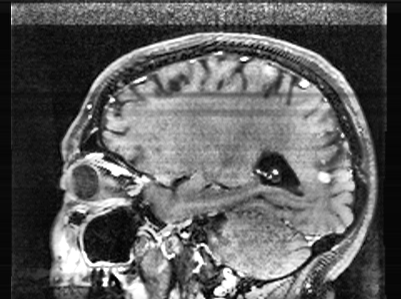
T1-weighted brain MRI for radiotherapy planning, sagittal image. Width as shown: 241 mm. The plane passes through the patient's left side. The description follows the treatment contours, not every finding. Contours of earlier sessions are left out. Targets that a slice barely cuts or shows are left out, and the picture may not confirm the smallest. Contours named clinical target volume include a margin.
A metastasis in the left frontal lobe measures 3 mm. A metastasis in the left frontal lobe measures 7 x 6 mm. In the left parieto-occipital region, a metastasis of 8 x 6 mm. There is a metastasis in the left parieto-occipital region, 4 mm.